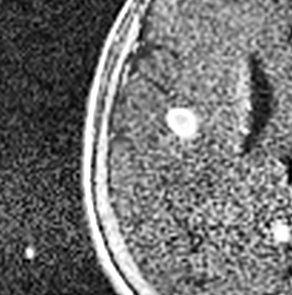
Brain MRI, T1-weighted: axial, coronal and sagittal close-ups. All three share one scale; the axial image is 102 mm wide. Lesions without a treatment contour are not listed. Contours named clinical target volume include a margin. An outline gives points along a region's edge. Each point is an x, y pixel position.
Axial: 11 mm across and 13 mm from front to back.
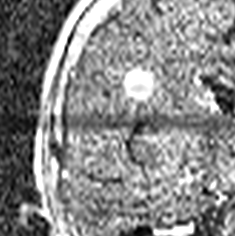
Coronal: 13 mm wide and 12 mm high, outline (137, 67) (149, 71) (156, 81) (156, 92) (144, 101) (131, 101) (122, 92) (119, 81) (126, 71) (134, 71).
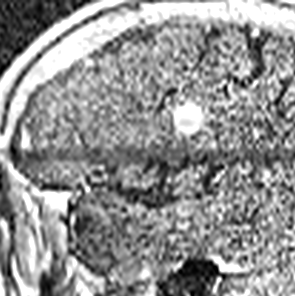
Sagittal: 13 mm from front to back and 12 mm high, outline (183, 101) (195, 101) (205, 111) (207, 127) (195, 132) (192, 136) (177, 131) (170, 124) (175, 108).
- The metastasis on the right measures 13 mm from side to side, 13 mm from front to back and 12 mm in height, with a volume of 0.94 mL.